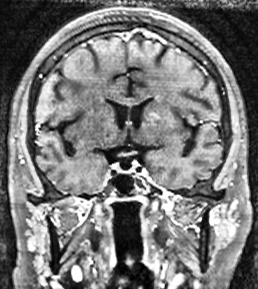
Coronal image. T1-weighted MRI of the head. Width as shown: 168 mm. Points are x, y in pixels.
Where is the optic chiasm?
(133, 152)